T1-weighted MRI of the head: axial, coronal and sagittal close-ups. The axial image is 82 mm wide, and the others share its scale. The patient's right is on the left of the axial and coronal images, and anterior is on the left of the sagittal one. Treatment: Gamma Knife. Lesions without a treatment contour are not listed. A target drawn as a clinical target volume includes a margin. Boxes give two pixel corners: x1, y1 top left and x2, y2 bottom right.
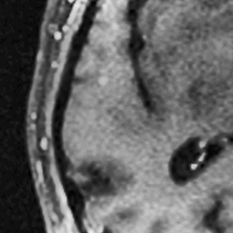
Axial: 2 mm across and 2 mm from front to back, box x1=100 y1=77 x2=107 y2=84.
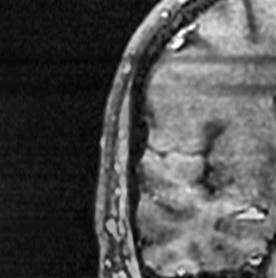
Coronal: 2 mm wide and 2 mm high.
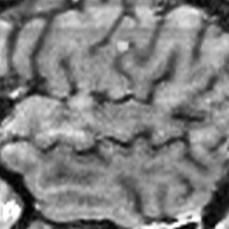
Sagittal: 3 mm from front to back and 2 mm high, box x1=85 y1=116 x2=93 y2=122.
Target: a metastasis in the right temporal lobe, 2 x 3 x 2 mm (transverse, anteroposterior, craniocaudal), 0.010 mL.